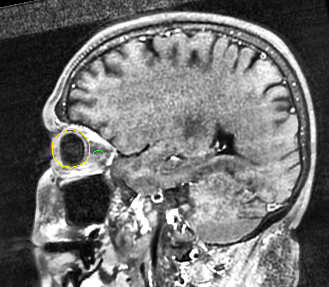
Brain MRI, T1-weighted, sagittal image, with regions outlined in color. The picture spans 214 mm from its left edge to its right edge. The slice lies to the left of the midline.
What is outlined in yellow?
The left eye.
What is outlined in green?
The left optic nerve.